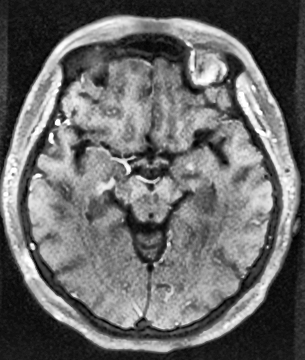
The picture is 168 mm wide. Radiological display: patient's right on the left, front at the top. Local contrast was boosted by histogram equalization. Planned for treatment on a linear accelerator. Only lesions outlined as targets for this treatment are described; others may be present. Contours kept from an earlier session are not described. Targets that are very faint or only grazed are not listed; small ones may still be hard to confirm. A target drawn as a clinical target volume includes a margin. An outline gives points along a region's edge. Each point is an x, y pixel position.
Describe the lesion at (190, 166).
There is a metastasis in the left temporal lobe, 4 mm.
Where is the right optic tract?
outline 142,156 146,156 148,158 148,167 147,168 144,168 141,163 135,168 131,168 129,166 134,160 139,159
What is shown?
Transverse image. Planning MRI of the brain.
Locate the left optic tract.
outline 156,156 159,158 162,158 165,161 167,161 170,163 170,165 165,165 158,161 157,162 157,166 154,168 154,159